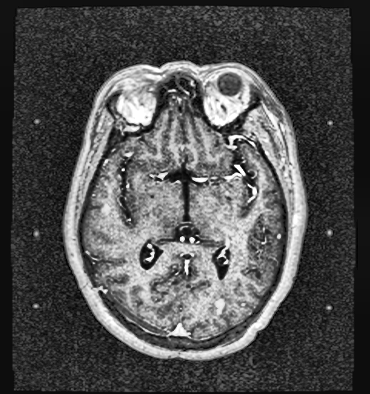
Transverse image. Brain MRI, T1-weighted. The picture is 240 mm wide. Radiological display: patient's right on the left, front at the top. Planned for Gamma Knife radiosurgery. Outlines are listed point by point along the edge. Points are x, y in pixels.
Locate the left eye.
outline 225,66 238,69 246,79 243,91 231,100 220,96 212,85 215,74